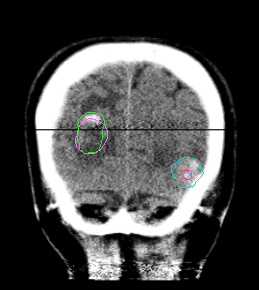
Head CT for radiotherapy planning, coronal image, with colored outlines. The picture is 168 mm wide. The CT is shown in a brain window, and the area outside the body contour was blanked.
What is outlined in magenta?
A prescription isodose surface of an earlier Gamma Knife session.
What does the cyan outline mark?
The gross tumor volume (GTV) of a metastasis on the left.
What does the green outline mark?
The gross tumor volume (GTV) of a metastasis in the right parieto-occipital region.
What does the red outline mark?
A prescription isodose surface of an earlier Gamma Knife session.
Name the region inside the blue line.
The contour of a metastasis on the left, treated in an earlier session.